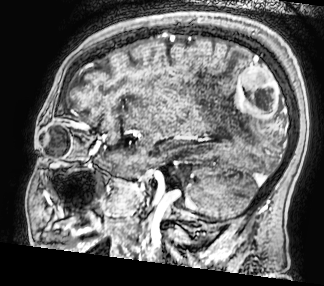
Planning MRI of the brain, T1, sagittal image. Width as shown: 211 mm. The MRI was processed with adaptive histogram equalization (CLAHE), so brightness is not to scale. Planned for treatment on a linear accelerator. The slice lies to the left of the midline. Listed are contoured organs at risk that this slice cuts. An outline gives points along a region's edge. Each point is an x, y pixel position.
{"left lens": "outline 47,133 49,136 49,146 45,149 43,146 43,137", "left eye": "outline 51,123 66,124 77,138 72,156 61,164 43,160 35,148 38,133"}